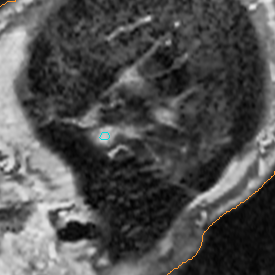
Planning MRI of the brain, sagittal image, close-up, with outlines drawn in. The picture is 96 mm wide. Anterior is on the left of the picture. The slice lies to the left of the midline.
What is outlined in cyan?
The gross tumor volume (GTV) of a metastasis in the left temporal lobe.
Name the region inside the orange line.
The external contour of the head.